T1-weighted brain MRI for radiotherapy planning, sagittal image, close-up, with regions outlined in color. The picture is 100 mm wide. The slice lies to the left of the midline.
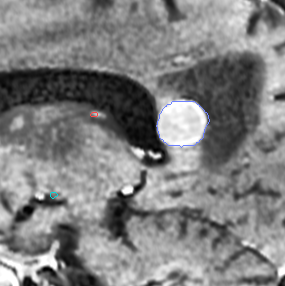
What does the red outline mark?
The gross tumor volume (GTV) of a tumor in or next to the ventricles.
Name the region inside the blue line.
The gross tumor volume (GTV) of a tumor in or next to the ventricles.
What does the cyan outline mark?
The optic apparatus.